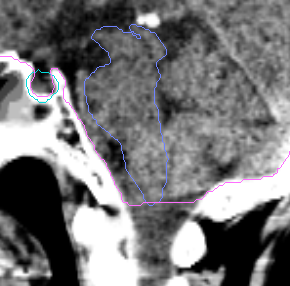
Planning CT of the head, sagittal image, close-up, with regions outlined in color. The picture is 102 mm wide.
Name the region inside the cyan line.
The pituitary gland.
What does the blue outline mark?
The brainstem.
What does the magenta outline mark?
The brain.